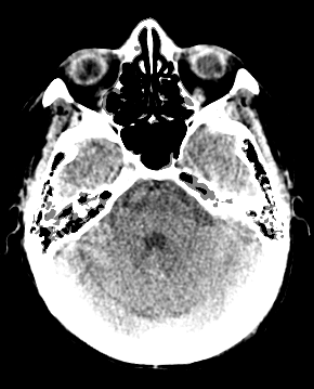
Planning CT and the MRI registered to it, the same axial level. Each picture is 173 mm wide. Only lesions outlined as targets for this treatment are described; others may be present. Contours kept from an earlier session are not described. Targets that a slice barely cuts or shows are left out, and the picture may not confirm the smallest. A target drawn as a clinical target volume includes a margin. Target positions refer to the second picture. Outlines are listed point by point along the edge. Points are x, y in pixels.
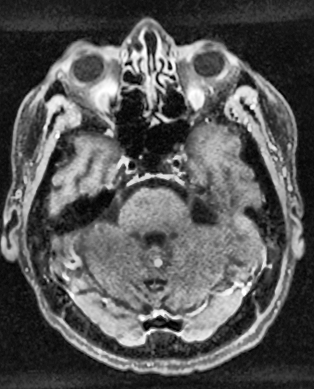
Findings: A metastasis in the cerebellum, 5 mm: outline 156,260 161,260 162,261 162,267 161,268 156,268 155,267 155,261.